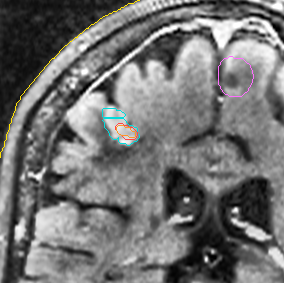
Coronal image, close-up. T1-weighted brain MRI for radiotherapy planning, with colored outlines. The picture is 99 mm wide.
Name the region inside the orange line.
The contour of a metastasis in the right precentral gyrus, treated in an earlier session.
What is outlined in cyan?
The gross tumor volume (GTV) of a metastasis in the right precentral gyrus.
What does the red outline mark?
A prescription isodose surface of an earlier Gamma Knife session.
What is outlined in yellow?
The external contour of the head.
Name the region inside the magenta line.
A prescription isodose surface of an earlier Gamma Knife session.